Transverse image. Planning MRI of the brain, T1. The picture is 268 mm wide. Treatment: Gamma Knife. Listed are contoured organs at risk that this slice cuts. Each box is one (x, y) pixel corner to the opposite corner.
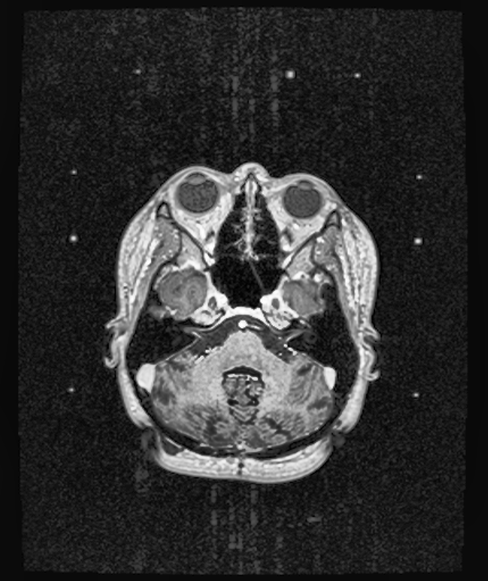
The brainstem is at box (219, 329) to (268, 372). Position of the left eye: box (276, 181) to (326, 232). The right eye is at box (173, 174) to (224, 225). Position of the right lens: box (190, 181) to (206, 189). Position of the left lens: box (292, 190) to (308, 197).